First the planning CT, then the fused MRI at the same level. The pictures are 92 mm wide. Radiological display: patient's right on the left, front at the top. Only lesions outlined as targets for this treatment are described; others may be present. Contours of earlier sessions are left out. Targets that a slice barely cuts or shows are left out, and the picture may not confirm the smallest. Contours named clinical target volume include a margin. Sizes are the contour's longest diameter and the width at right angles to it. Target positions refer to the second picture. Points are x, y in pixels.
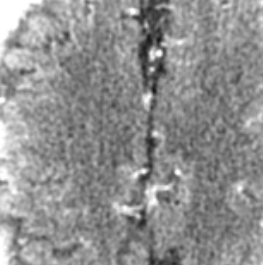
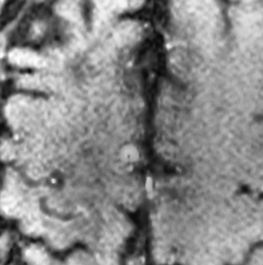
A metastasis on the right measures 8 mm; position: (127, 154); (128, 169).